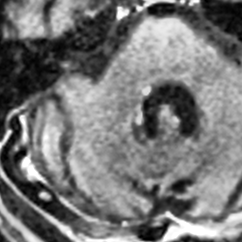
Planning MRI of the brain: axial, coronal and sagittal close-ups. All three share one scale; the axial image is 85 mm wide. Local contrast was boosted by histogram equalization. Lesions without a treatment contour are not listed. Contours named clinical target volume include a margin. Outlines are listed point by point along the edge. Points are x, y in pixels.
Axial: 4 mm across and 8 mm from front to back (largest piece), outline 139,98 143,101 143,120 136,121 133,118; outline 150,83 152,89 145,93 141,88.
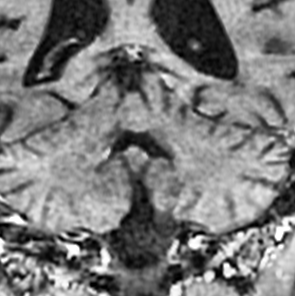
Coronal: 4 mm wide and 4 mm high, outline 105,145 112,145 112,149 108,156 102,156 101,152.
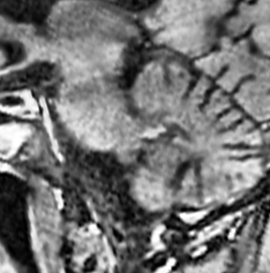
Sagittal: 9 mm from front to back and 5 mm high.
The tumor in the right posterior fossa measures 6 mm from side to side, 14 mm from front to back and 5 mm in height, with a volume of 0.07 mL.